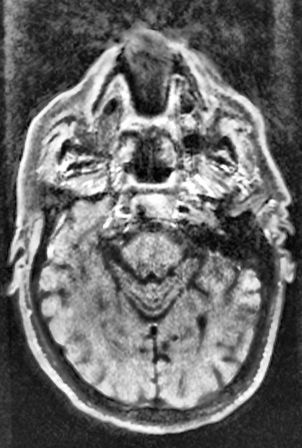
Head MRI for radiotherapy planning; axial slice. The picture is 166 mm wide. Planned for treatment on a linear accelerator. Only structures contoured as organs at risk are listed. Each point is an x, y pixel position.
The brainstem is at (152, 252).